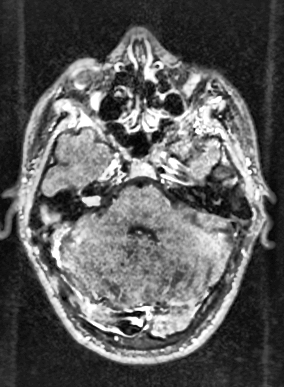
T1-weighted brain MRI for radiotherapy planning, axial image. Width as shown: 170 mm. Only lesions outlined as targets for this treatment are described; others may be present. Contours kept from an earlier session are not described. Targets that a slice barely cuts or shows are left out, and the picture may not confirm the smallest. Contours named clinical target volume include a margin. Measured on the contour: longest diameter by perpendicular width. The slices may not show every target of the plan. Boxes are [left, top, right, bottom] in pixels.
There is a tumor in the region of the right internal auditory canal and cerebellopontine angle, 12 x 9 mm, at box [82, 197, 101, 209].
One target was outlined. Target: a tumor in the region of the right internal auditory canal and cerebellopontine angle, 11 x 7 x 8 mm (transverse, anteroposterior, craniocaudal), 0.27 mL. It abuts the right cochlea.